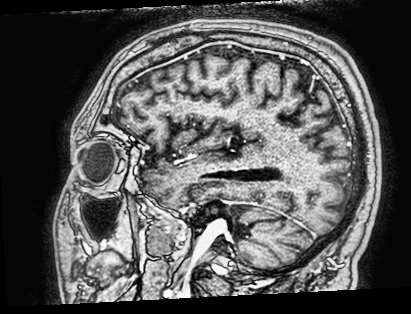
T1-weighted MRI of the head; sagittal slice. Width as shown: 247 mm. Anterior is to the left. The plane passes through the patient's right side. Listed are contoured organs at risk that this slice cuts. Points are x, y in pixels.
Findings: The right eye is at (98, 162).